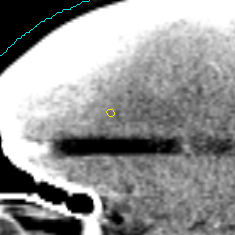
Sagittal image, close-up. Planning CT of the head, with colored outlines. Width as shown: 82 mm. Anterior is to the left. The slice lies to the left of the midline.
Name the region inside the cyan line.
The external contour of the head.
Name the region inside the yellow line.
The gross tumor volume (GTV) of a metastasis in the left frontal lobe.